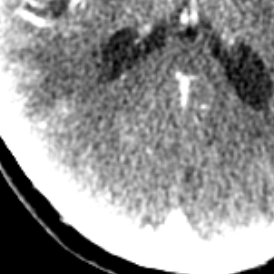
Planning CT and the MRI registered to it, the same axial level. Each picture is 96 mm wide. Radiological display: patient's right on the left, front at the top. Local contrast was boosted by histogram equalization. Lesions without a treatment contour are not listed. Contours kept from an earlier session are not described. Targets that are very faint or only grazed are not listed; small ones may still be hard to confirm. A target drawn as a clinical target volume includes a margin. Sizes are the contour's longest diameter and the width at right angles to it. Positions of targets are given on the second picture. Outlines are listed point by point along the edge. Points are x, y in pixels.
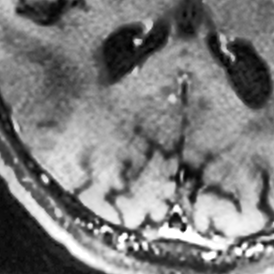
- A metastasis in the right occipital lobe measures 3 mm; position: outline 172,95 178,99 175,106 168,102.